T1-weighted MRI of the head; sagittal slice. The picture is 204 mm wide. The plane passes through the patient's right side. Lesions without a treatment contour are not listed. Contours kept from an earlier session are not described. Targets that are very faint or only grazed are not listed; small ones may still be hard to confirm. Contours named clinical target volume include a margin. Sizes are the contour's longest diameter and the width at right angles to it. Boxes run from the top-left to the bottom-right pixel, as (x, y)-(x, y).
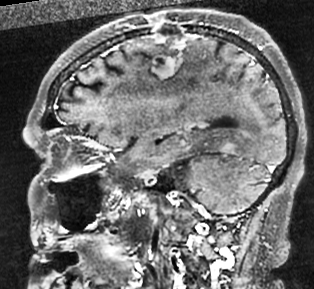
- A resection cavity in the right frontal region, 34 x 14 mm: box (147, 33)-(199, 54); box (149, 55)-(183, 80).
- The right optic nerve is at box (79, 152)-(93, 160).